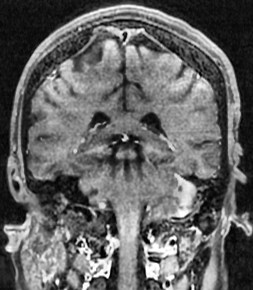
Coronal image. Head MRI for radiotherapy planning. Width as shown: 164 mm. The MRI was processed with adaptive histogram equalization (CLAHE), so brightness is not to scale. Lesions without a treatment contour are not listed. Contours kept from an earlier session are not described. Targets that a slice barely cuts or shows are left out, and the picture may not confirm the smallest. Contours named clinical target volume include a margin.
- A surgical cavity of 22 x 18 mm lies in the left cerebellar hemisphere.